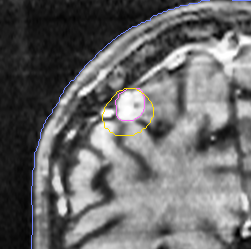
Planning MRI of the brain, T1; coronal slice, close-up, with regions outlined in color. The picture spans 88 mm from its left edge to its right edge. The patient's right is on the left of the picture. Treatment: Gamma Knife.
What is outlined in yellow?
The prescription isodose surface of an earlier Gamma Knife session (20 Gy, 50% line).
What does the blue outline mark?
The external contour of the head.
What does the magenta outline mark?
The gross tumor volume (GTV) of a metastasis in the right postcentral gyrus.